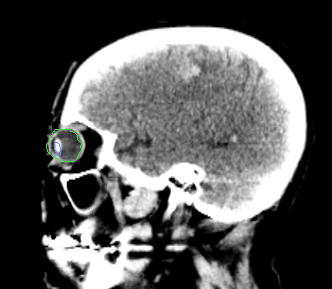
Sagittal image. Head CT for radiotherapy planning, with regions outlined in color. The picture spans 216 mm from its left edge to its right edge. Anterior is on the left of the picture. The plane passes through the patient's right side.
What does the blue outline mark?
The right lens.
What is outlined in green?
The right eye.